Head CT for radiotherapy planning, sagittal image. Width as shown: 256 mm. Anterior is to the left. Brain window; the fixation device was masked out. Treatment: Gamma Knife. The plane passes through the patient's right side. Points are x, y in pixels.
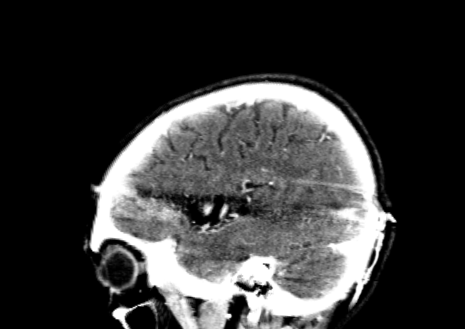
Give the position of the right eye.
(119, 273)